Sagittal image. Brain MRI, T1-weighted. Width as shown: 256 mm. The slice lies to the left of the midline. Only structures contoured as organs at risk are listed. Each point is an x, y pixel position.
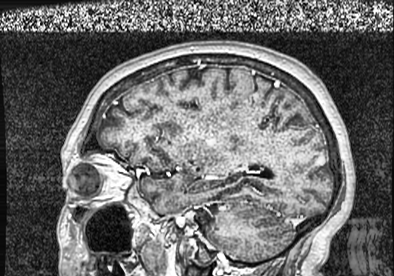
Findings: Left eye: (82, 179). The left lens is at (72, 176).